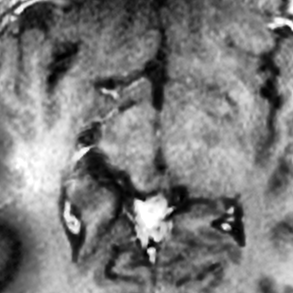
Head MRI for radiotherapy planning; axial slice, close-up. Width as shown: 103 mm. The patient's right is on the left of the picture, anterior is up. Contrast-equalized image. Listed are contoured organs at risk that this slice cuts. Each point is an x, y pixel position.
{"right optic tract": "(143, 86)"}